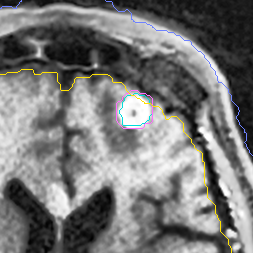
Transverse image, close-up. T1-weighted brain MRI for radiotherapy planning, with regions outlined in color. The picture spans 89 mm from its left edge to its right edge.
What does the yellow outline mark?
The brain.
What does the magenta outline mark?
The planning target volume (PTV).
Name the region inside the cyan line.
The gross tumor volume (GTV) of a metastasis in the left frontal lobe.
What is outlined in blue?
The external contour of the head.